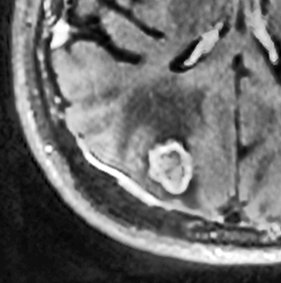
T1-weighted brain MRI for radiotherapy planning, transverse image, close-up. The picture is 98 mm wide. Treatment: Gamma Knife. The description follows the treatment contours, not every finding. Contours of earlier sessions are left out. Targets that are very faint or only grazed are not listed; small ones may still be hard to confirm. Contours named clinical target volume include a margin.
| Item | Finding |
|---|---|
| Target | metastasis in the right parieto-occipital region, 19 x 16 mm |